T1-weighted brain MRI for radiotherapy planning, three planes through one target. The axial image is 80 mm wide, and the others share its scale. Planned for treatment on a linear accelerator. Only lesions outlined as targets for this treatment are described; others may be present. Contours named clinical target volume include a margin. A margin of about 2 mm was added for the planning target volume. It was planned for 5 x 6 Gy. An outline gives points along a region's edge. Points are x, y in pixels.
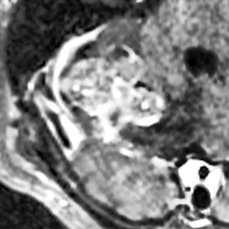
Axial: 38 mm across and 34 mm from front to back, outline (113, 47) (129, 47) (139, 57) (163, 105) (150, 126) (131, 126) (119, 141) (100, 141) (98, 125) (59, 98) (57, 81) (63, 65).
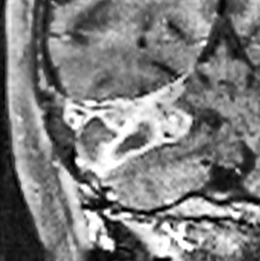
Coronal: 36 mm wide and 36 mm high, outline (180, 76) (191, 77) (183, 84) (183, 99) (177, 104) (191, 117) (187, 136) (179, 145) (152, 148) (129, 159) (112, 171) (109, 179) (96, 179) (89, 169) (97, 153) (92, 145) (105, 145) (113, 133) (92, 116) (95, 108) (111, 99) (134, 99) (160, 90).
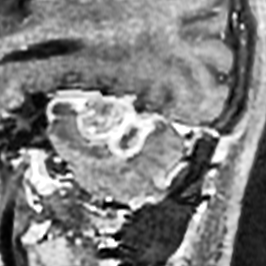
Sagittal: 34 mm from front to back and 23 mm high, outline (67, 93) (136, 96) (146, 110) (158, 114) (160, 124) (136, 156) (119, 159) (107, 148) (90, 145) (76, 128) (75, 103) (62, 101).
- The clinical target volume in the right posterior fossa measures 38 mm from side to side, 42 mm from front to back and 36 mm in height, with a volume of 13.5 mL.